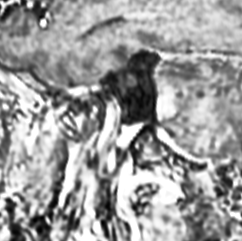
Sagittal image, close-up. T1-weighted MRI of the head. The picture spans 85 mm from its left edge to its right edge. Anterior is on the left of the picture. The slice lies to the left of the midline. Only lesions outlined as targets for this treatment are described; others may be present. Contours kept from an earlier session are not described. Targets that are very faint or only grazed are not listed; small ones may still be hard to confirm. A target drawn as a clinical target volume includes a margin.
{"target": "metastasis in the left cerebellar hemisphere, 12 x 8 mm"}